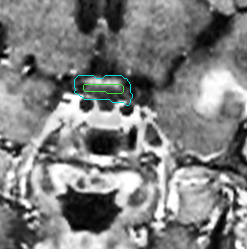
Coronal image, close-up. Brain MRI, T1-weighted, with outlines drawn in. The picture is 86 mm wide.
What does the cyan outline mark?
The planning risk volume of the optic apparatus, which adds a margin to it.
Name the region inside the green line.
The optic chiasm.